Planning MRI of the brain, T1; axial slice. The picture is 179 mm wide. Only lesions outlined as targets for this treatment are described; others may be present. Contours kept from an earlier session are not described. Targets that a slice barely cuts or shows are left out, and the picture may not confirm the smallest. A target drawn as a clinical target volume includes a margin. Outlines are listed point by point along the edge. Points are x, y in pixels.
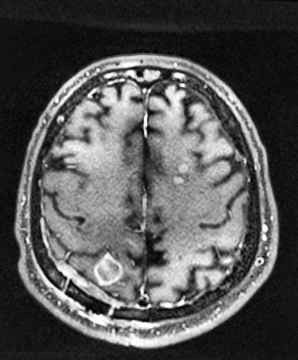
Findings: There is a metastasis in the right parietal lobe, 22 x 20 mm, at outline 110,252 124,265 125,277 119,286 102,288 96,285 93,269 102,255.
Impression: Metastasis in the right parietal lobe.